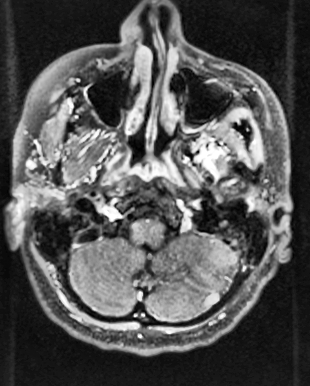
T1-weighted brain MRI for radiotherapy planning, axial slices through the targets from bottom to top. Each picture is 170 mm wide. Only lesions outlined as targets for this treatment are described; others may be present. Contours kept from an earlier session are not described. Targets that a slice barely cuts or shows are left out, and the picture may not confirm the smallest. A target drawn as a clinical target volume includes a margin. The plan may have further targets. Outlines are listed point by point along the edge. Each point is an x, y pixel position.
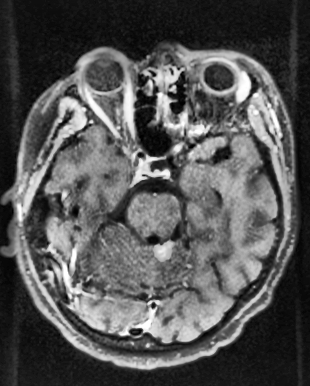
A metastasis in the left cerebellar hemisphere, 12 x 9 mm: outline 165,242 174,242 175,252 170,258 160,259 156,256 156,248.
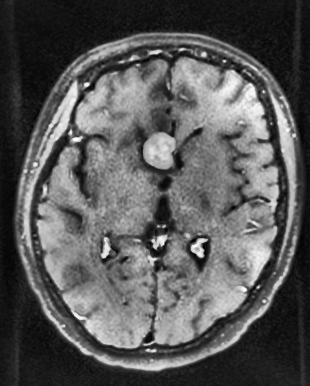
There is a metastasis in the corpus callosum, 22 x 19 mm, at outline 158,130 177,139 176,164 165,171 154,170 142,152 145,141.
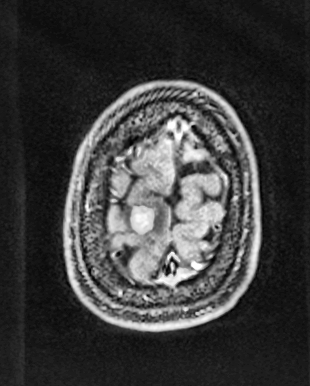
A metastasis in the right frontal lobe, 16 x 14 mm: outline 143,203 156,210 157,217 155,227 140,233 131,223 131,211 134,206.
- Largest target on these slices: metastasis in the corpus callosum, 3.9 mL.